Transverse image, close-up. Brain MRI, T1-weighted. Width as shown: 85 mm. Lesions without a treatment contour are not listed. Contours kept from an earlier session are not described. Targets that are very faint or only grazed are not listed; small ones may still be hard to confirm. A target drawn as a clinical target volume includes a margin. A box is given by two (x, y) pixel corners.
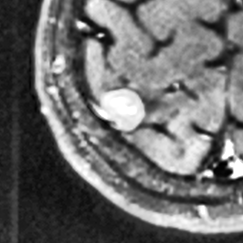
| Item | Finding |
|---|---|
| Target | metastasis in the right parietal lobe, 17 x 15 mm, box (101, 87)-(146, 128) |